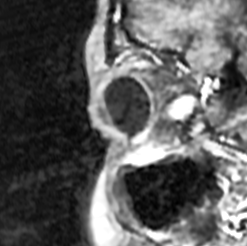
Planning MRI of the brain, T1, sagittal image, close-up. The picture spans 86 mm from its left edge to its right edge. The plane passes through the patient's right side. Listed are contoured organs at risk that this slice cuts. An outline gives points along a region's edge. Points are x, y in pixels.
Right eye: outline 111,75 139,75 160,99 158,124 136,143 113,143 89,115 89,100.